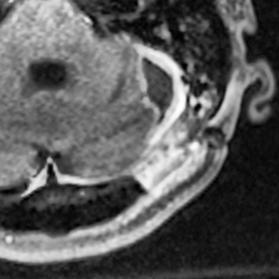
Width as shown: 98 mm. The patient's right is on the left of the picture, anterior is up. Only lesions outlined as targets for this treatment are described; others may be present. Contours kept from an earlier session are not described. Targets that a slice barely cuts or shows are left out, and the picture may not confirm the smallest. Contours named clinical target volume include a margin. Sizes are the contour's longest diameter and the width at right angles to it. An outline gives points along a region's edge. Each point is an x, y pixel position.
- Transverse image, close-up. Head MRI for radiotherapy planning.
- A resection cavity in the left cerebellar hemisphere measures 43 x 20 mm; position: outline 141,43 169,51 185,67 189,94 180,133 163,152 166,158 153,166 139,162 141,144 155,121 135,85 135,59.